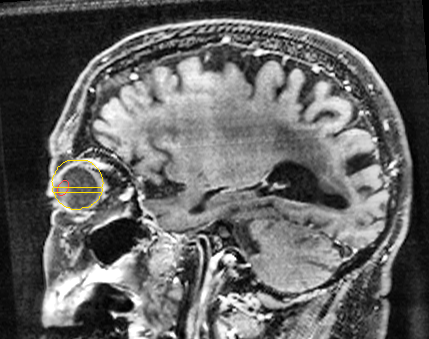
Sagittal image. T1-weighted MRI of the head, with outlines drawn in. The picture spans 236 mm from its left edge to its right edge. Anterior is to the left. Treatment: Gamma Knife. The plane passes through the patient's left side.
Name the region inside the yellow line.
The left eye.
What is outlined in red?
The left lens.